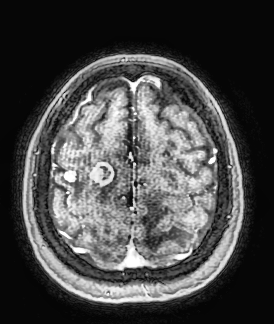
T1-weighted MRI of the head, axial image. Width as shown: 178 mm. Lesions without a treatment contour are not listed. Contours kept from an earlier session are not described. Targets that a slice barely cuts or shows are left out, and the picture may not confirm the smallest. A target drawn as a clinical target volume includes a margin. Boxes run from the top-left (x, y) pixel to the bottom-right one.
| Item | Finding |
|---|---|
| Target 1 | metastasis in the right frontal lobe, 9 mm, box (64, 170) to (76, 182) |
| Target 2 | metastasis in the right frontal lobe, 16 x 15 mm, box (89, 162) to (114, 185) |